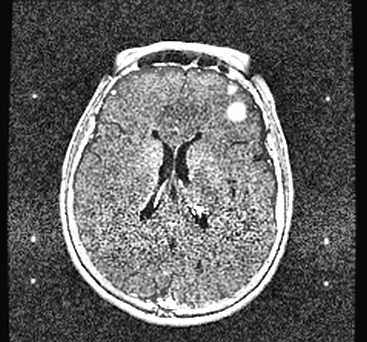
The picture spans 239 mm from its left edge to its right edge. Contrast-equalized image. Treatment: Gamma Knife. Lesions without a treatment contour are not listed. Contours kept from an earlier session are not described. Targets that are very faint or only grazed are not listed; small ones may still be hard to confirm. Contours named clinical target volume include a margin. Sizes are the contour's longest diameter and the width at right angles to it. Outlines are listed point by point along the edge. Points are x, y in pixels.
Brain MRI, T1-weighted, transverse image. There is a metastasis on the left, 16 mm, at outline 238,100 246,106 246,119 234,123 226,118 226,106. There is a metastasis on the left, 9 x 8 mm, at outline 228,84 238,84 238,91 235,95 227,94 226,87.